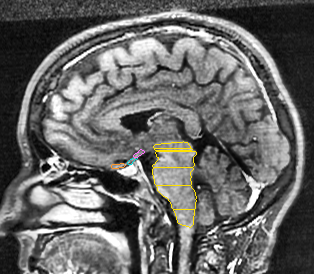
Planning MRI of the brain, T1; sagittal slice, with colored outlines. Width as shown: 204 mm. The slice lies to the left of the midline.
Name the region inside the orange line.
The left optic nerve.
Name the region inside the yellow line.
The brainstem.
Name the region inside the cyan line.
The optic chiasm.
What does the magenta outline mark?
The left optic tract.